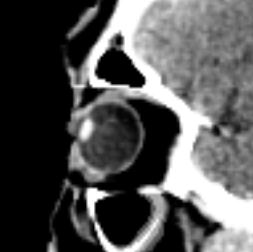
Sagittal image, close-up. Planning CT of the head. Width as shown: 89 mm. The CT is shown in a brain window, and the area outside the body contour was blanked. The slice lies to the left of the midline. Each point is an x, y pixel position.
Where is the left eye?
(108, 135)
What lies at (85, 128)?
The left lens.
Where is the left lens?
(85, 128)